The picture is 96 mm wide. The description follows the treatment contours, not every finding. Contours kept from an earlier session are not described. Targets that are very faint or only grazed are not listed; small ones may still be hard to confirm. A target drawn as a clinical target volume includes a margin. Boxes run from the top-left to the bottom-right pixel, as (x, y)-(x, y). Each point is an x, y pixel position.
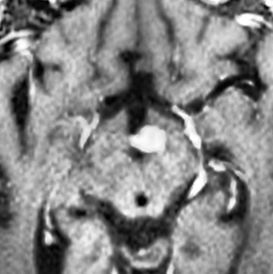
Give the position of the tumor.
A tumor on the left, 13 x 10 mm: box (130, 125)-(167, 152).
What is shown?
Transverse image, close-up. T1-weighted MRI of the head.